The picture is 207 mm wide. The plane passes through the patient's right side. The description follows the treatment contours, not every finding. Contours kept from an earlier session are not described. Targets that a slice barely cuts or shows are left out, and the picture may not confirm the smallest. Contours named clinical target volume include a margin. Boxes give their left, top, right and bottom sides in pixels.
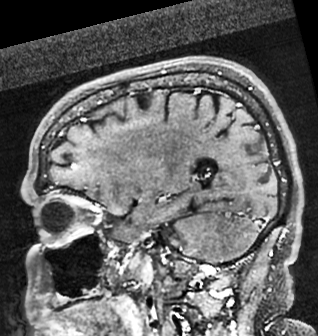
T1-weighted brain MRI for radiotherapy planning, sagittal image. A metastasis in the right frontal lobe measures 5 mm; position: box left=71, top=164, right=77, bottom=171.